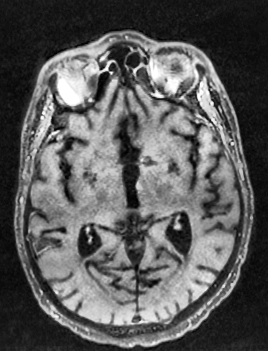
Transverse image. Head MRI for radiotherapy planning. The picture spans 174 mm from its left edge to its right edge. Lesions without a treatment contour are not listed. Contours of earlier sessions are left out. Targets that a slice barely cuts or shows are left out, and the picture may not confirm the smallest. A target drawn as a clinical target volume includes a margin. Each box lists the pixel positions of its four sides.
A tumor on the left measures 6 x 4 mm; position: box left=136, top=180, right=140, bottom=189.